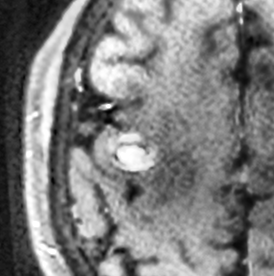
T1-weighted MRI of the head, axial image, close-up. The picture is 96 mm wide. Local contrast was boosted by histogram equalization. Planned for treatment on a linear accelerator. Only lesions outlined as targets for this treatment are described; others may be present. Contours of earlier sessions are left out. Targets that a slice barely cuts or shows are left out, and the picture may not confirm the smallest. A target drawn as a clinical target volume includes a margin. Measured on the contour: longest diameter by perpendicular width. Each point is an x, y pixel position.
A metastasis in the right frontal lobe measures 18 x 14 mm; position: (133, 152).